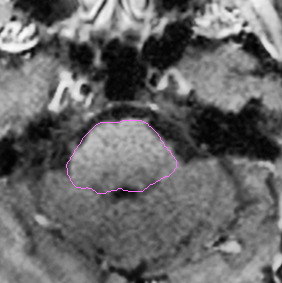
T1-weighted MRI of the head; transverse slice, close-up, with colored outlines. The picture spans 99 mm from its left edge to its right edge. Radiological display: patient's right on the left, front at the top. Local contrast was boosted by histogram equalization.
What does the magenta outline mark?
The brainstem.